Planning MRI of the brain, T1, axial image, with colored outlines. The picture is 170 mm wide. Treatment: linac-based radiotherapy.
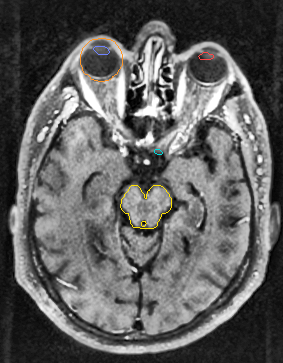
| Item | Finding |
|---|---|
| Red | the left lens |
| Yellow | the brainstem |
| Orange | the right eye |
| Blue | the right lens |
| Cyan | the optic chiasm |